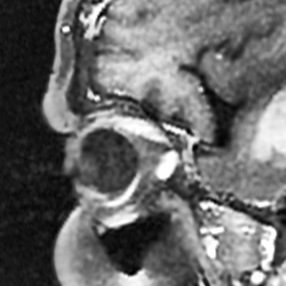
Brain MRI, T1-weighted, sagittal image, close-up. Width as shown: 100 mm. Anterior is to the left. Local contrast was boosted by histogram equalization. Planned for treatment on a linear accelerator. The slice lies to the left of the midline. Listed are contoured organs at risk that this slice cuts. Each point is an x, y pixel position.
The left lens is at (85, 170). Position of the left eye: (106, 167).